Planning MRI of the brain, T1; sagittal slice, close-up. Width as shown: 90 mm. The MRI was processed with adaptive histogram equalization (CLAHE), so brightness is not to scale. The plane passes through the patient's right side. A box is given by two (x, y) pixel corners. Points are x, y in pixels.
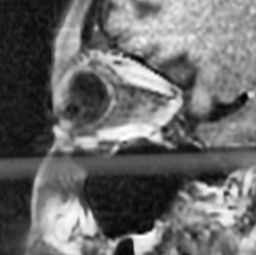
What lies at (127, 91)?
The right optic nerve.
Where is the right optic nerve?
box (119, 82)-(144, 102)
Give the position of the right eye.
box (60, 62)-(121, 125)